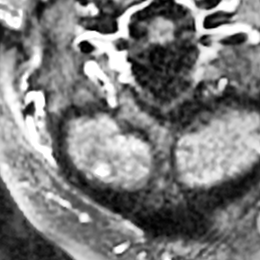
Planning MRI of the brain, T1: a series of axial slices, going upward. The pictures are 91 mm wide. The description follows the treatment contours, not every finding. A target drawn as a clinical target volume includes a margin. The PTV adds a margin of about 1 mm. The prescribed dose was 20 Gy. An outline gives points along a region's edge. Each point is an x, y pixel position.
Axial: 8 mm across and 8 mm from front to back.
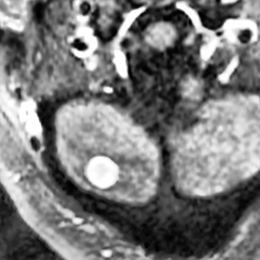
Axial: 13 mm across and 12 mm from front to back.
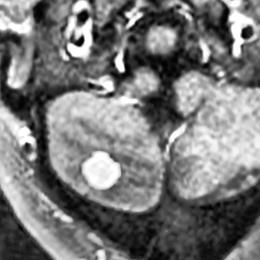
Axial: 13 mm across and 13 mm from front to back.
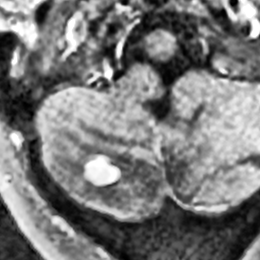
Axial: 12 mm across and 11 mm from front to back, outline 98,154 105,156 112,167 120,169 114,181 104,185 98,185 87,176 87,161 93,161.
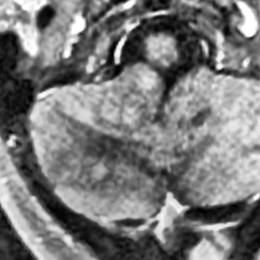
Axial: 4 mm across and 6 mm from front to back, outline 98,161 102,161 104,174 102,178 93,178 93,166.
The metastasis in the right cerebellar hemisphere measures 13 mm from side to side, 13 mm from front to back and 14 mm in height, with a volume of 1.0 mL.